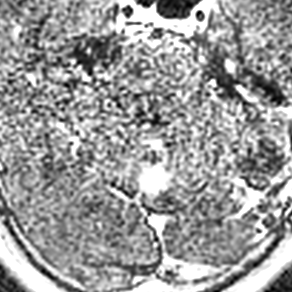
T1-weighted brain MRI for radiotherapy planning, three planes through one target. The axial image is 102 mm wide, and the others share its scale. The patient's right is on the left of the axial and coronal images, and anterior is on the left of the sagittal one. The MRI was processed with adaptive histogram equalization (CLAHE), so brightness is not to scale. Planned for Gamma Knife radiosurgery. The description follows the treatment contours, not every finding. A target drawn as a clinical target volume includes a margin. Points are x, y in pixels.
Axial: 6 mm across and 6 mm from front to back, (155, 144).
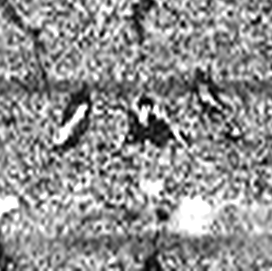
Coronal: 7 mm wide and 5 mm high.
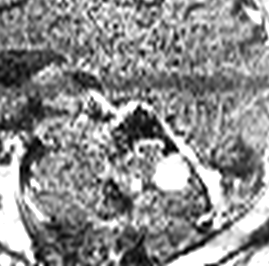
Sagittal: 6 mm from front to back and 5 mm high, (137, 184).
The metastasis measures 7 mm from side to side, 6 mm from front to back and 5 mm in height, with a volume of 0.09 mL. It lies 10 mm from the brainstem.